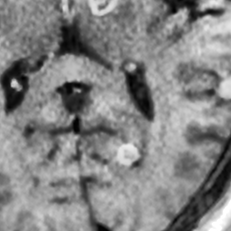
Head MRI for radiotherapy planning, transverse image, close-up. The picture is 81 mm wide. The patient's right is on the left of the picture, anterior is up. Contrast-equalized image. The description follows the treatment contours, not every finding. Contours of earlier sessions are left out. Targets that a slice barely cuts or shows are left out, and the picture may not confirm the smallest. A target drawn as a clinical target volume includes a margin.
Findings: A metastasis of 9 mm lies in the left occipital lobe.
Impression: Metastasis in the left occipital lobe.